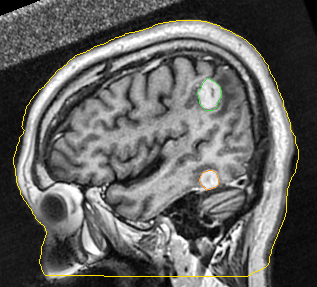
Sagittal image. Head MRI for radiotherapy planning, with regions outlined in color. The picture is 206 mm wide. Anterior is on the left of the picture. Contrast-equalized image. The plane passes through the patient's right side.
{"orange": "the gross tumor volume (GTV) of a metastasis in the right deep temporal lobe", "green": "the gross tumor volume (GTV) of a metastasis in the right posterior parietal lobe", "yellow": "the external contour of the head"}